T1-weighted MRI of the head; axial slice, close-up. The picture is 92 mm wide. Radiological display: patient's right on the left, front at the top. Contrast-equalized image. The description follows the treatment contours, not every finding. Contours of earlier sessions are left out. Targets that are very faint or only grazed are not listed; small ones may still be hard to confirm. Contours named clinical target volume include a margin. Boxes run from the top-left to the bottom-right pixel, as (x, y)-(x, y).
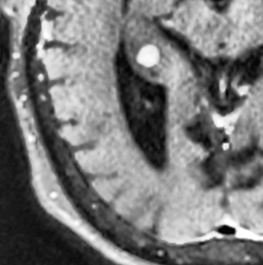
Findings: A metastasis in the right hippocampus measures 8 x 7 mm; position: box (137, 44)-(157, 65).
Impression: Metastasis in the right hippocampus.